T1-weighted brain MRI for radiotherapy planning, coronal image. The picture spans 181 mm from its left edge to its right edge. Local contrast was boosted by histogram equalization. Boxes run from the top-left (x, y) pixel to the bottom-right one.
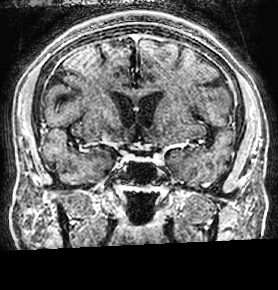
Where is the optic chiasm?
box (131, 149) to (152, 154)